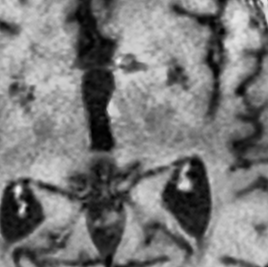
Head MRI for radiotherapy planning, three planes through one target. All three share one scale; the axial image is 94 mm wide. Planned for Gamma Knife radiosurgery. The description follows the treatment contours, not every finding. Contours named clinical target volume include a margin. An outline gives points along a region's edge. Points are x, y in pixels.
Axial: 3 mm across and 6 mm from front to back, outline 110,97 117,100 114,115 106,110.
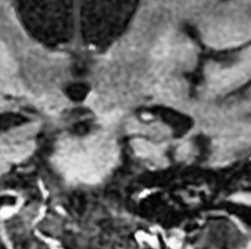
Coronal: 4 mm wide and 3 mm high, outline 92,90 96,92 96,100 84,100.
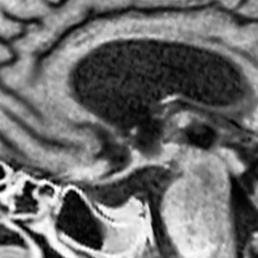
Sagittal: 6 mm from front to back and 3 mm high, outline 162,143 173,143 176,147 170,152 162,153 160,149.
{"target": "tumor on the left, 4 x 6 x 4 mm, 0.04 mL"}